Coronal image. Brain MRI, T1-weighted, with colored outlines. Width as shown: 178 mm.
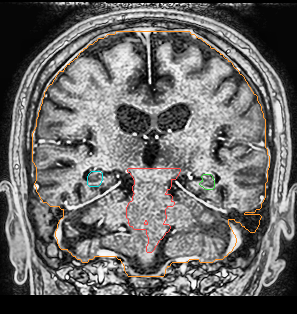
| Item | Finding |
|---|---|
| Cyan | the right hippocampus |
| Green | the left hippocampus |
| Orange | the brain |
| Red | the brainstem |